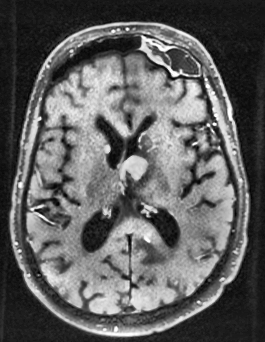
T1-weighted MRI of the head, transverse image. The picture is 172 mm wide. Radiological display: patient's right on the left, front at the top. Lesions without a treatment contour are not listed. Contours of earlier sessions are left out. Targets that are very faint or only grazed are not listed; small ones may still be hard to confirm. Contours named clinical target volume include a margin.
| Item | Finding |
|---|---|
| Target | tumor in or next to the ventricles, 20 x 15 mm |